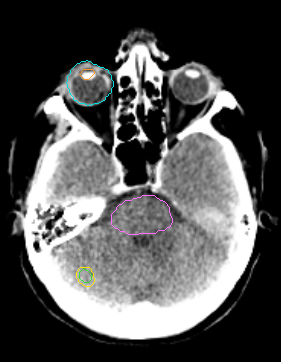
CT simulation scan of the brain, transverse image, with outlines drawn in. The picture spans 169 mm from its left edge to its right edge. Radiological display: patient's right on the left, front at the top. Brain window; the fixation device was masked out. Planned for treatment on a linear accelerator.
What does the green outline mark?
The gross tumor volume (GTV) of a metastasis in the right cerebellar hemisphere.
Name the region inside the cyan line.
The right eye.
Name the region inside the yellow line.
The combined planning target volume of several targets.
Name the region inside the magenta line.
The brainstem.
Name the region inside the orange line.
The right lens.